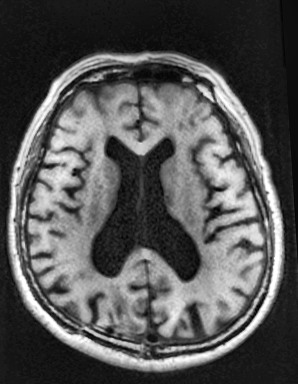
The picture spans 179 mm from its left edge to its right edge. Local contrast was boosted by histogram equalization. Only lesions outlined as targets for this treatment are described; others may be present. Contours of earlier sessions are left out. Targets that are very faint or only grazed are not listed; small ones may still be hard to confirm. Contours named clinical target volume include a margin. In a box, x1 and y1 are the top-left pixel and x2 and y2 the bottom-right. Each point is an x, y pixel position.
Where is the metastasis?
There is a metastasis in the right parieto-occipital region, 15 x 12 mm, at box x1=117 y1=318 x2=142 y2=336.
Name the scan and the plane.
Planning MRI of the brain, axial image.